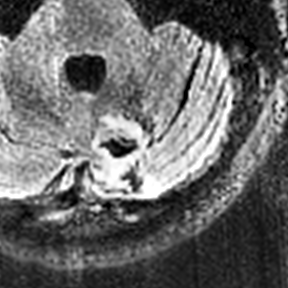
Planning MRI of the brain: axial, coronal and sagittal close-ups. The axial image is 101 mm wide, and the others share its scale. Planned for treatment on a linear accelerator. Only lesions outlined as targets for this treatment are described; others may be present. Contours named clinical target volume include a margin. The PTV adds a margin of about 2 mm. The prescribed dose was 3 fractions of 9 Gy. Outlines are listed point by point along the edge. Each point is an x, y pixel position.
Axial: 25 mm across and 32 mm from front to back, outline (102, 117) (128, 117) (141, 125) (148, 137) (146, 175) (165, 189) (157, 205) (122, 207) (101, 197) (103, 182) (112, 177) (110, 164) (94, 150) (94, 125).
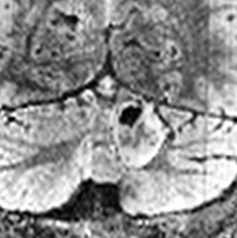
Coronal: 21 mm wide and 26 mm high, outline (135, 93) (157, 93) (171, 102) (158, 112) (169, 145) (149, 168) (118, 165) (110, 144) (113, 116).
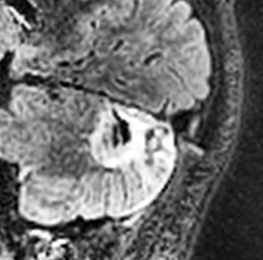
Sagittal: 31 mm from front to back and 28 mm high.
{"target": "resection cavity in the left posterior fossa, 26 x 32 x 28 mm, 8.1 mL"}